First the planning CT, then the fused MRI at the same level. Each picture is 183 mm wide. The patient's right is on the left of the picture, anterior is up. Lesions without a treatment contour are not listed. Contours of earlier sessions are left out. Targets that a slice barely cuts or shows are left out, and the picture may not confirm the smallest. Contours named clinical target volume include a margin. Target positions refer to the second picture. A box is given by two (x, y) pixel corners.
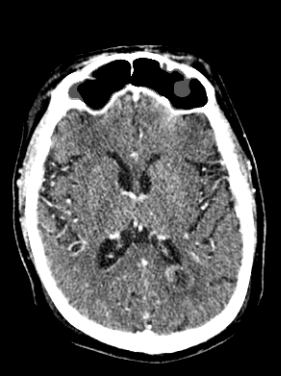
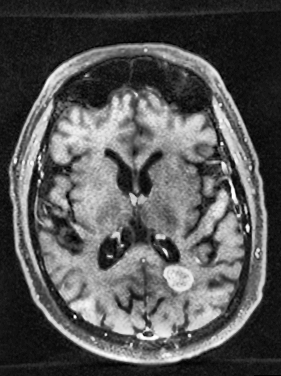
A metastasis in the left parietal lobe, 21 x 17 mm: box (163, 264)-(194, 292).